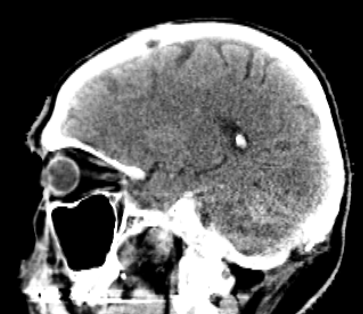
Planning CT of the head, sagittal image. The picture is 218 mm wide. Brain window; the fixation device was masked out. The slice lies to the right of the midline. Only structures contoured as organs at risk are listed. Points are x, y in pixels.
Findings: The right eye is at (58, 176).